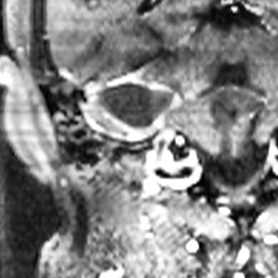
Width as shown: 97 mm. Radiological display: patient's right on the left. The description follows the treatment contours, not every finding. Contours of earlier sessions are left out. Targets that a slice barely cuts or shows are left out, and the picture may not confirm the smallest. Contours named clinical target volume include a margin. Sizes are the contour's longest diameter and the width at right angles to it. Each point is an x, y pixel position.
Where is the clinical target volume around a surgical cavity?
A clinical target volume around a surgical cavity in the right cerebellar hemisphere, 37 x 23 mm: (140, 106).
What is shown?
Head MRI for radiotherapy planning, coronal image, close-up.